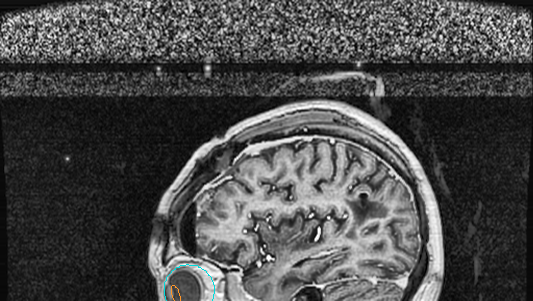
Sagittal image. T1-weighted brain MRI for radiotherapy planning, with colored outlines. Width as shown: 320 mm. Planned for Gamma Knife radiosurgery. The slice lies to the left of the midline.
{"cyan": "the left eye", "orange": "the left lens"}